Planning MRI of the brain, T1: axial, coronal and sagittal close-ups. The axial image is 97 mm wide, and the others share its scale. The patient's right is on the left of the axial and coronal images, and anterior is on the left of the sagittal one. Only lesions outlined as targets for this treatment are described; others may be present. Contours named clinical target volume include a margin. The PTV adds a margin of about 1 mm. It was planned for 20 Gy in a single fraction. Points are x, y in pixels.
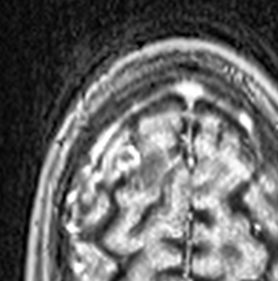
Axial: 12 mm across and 11 mm from front to back.
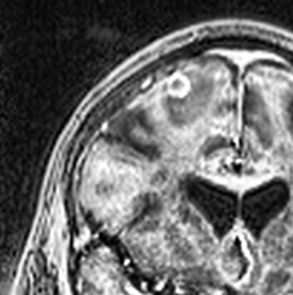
Coronal: 14 mm wide and 12 mm high, (168, 87).
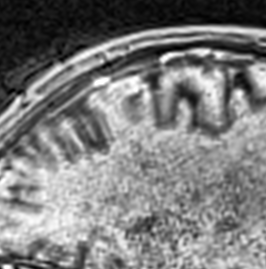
Sagittal: 12 mm from front to back and 12 mm high.
Findings: The metastasis in the right frontal lobe measures 14 mm from side to side, 12 mm from front to back and 12 mm in height, with a volume of 0.86 mL.